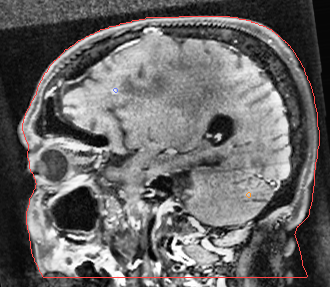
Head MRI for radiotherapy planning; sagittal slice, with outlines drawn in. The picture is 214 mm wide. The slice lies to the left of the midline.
- Blue: the gross tumor volume (GTV) of a metastasis in the left frontal lobe.
- Orange: the gross tumor volume (GTV) of a metastasis in the left cerebellar hemisphere.
- Red: the external contour of the head.